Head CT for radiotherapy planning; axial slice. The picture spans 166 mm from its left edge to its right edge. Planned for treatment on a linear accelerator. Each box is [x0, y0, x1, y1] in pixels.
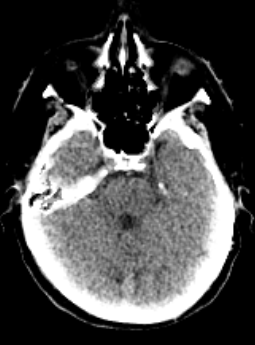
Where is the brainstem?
box [100, 179, 160, 218]